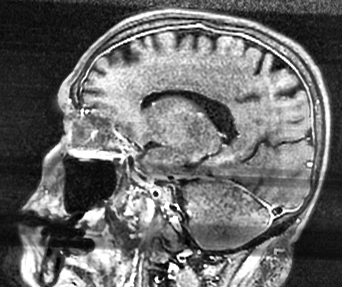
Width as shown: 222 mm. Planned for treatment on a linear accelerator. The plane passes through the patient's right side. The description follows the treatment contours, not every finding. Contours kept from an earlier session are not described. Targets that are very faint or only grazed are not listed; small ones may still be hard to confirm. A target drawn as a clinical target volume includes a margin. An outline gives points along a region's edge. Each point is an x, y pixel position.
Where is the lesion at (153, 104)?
A metastasis in the right frontal lobe measures 4 mm.
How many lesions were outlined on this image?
Three.
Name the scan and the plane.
Sagittal image. Brain MRI, T1-weighted.
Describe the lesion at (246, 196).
A metastasis of 8 x 5 mm lies in the right cerebellar hemisphere.